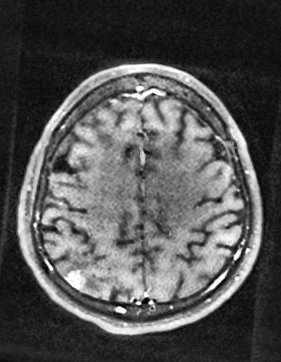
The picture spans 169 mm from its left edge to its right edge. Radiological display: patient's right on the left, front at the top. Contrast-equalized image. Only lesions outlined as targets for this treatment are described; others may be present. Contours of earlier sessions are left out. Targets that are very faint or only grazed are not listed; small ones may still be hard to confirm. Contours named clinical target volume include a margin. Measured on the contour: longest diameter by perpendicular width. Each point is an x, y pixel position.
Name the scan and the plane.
T1-weighted brain MRI for radiotherapy planning; transverse slice.
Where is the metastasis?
There is a metastasis in the right parietal lobe, 15 x 8 mm, at (75, 279).